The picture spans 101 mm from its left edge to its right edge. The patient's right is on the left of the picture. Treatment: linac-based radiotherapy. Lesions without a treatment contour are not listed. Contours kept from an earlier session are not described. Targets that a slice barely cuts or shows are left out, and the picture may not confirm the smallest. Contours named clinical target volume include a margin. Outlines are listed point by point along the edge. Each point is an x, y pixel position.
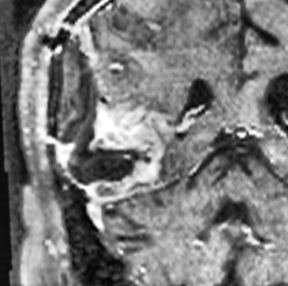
- T1-weighted brain MRI for radiotherapy planning; coronal slice, close-up.
- A resection cavity in the right temporal region measures 52 x 41 mm; position: outline 60,73 97,73 116,101 157,107 165,122 179,125 162,156 159,185 112,205 92,204 85,187 64,170 59,143 47,142 59,126 59,104 53,101 64,87.